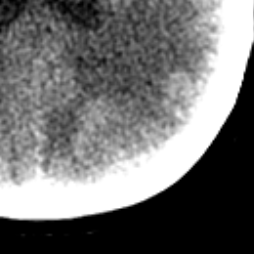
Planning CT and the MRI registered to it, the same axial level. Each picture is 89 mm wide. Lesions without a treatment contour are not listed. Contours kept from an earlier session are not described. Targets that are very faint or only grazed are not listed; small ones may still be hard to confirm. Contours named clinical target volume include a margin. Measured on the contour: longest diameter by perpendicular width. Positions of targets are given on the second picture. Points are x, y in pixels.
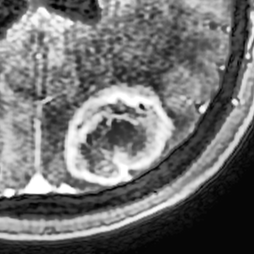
There is a metastasis in the left parietal lobe, 40 x 31 mm, at (121, 129).